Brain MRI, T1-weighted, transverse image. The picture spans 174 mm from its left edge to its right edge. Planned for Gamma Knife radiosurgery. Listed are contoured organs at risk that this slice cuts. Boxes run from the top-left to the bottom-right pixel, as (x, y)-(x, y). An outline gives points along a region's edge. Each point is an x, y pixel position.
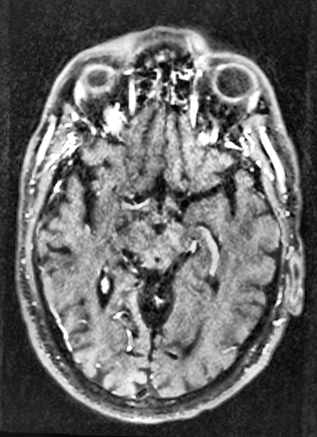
{"left optic tract": "box (171, 198)-(179, 209)", "right eye": "box (85, 57)-(126, 97)", "brainstem": "box (120, 215)-(188, 270)", "right optic tract": "outline (133, 208) (139, 208) (139, 211) (136, 214) (136, 215) (133, 218) (133, 219) (132, 219) (130, 221) (129, 224) (127, 225) (126, 224) (125, 225) (126, 224) (125, 223) (127, 219) (127, 217) (130, 213) (130, 211) (131, 211)", "left eye": "box (200, 50)-(253, 102)"}